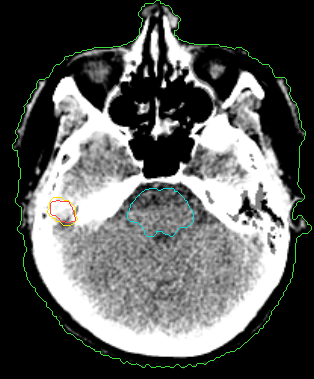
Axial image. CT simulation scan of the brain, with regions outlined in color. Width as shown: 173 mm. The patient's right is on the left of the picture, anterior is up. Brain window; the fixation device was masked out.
- Red: the gross tumor volume (GTV) of a metastasis in the right temporo-occipital region.
- Yellow: the planning target volume (PTV).
- Cyan: the brainstem.
- Green: the external contour of the head.